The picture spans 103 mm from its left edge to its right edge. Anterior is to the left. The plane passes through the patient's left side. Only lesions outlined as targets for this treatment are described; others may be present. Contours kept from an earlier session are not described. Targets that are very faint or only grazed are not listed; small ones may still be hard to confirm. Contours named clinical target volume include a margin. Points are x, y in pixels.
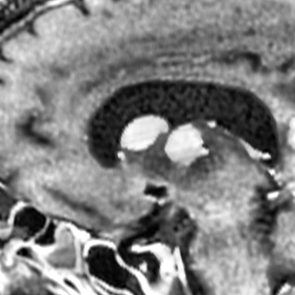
Findings: Brain MRI, T1-weighted, sagittal image, close-up. A tumor in or next to the ventricles, 18 x 11 mm: (120, 154); (142, 132). A tumor in or next to the ventricles, 15 mm: (187, 142).
Impression: 2 targets described on this slice.